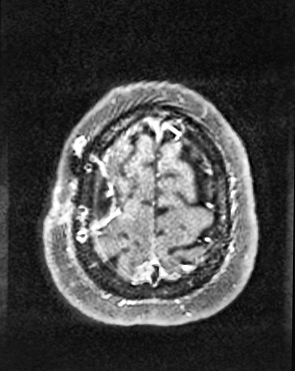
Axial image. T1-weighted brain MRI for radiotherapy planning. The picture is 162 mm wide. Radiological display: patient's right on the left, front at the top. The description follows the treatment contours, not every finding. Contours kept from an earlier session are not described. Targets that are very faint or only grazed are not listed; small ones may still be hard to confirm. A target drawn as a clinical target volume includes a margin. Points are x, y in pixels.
There is a resection cavity in the right frontal region, 43 x 17 mm, at (107, 200).